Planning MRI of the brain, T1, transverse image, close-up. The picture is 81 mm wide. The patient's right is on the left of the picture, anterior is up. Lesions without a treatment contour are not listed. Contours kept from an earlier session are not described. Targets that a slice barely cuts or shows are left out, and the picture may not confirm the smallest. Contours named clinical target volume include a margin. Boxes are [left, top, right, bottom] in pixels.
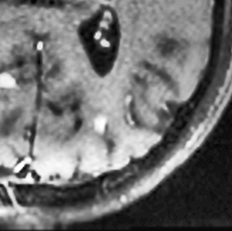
Findings: A metastasis in the left parieto-occipital region, 7 x 5 mm: box [94, 115, 107, 133].
Impression: Metastasis in the left parieto-occipital region.